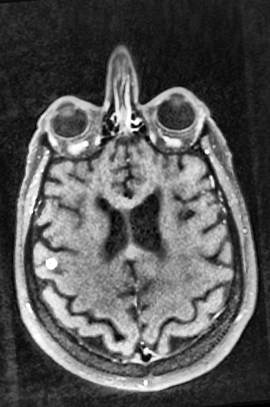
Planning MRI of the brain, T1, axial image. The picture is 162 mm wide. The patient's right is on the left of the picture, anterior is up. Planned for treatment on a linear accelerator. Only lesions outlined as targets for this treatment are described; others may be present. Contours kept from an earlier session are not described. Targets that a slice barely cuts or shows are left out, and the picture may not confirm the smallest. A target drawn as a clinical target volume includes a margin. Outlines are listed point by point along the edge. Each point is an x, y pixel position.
A metastasis in the right parietal lobe, 7 mm: outline (48, 258) (56, 260) (55, 267) (49, 268) (46, 266). Left eye: outline (177, 89) (195, 100) (201, 118) (187, 137) (166, 138) (153, 126) (152, 106) (162, 93). The right lens is at outline (70, 105) (76, 105) (78, 110) (74, 113) (66, 113) (65, 109). Left lens: outline (174, 97) (181, 97) (184, 99) (184, 102) (177, 105) (170, 104) (168, 100).